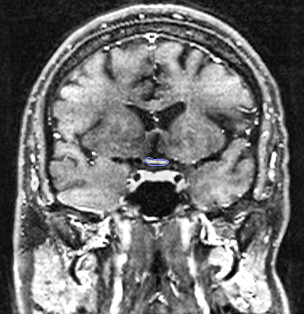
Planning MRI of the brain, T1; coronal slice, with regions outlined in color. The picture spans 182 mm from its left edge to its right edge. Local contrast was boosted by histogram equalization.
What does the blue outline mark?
The optic chiasm.